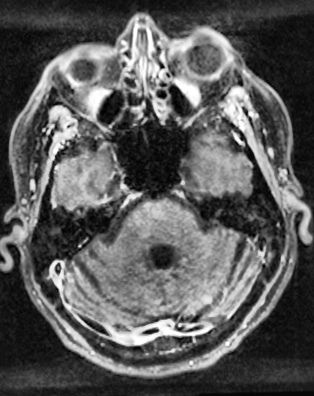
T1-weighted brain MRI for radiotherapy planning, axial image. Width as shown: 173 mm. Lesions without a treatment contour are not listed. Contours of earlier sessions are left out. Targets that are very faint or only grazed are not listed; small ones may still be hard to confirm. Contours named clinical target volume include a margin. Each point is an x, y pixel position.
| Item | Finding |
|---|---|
| Target | metastasis in the left cerebellar hemisphere, 6 x 4 mm, (206, 299) |